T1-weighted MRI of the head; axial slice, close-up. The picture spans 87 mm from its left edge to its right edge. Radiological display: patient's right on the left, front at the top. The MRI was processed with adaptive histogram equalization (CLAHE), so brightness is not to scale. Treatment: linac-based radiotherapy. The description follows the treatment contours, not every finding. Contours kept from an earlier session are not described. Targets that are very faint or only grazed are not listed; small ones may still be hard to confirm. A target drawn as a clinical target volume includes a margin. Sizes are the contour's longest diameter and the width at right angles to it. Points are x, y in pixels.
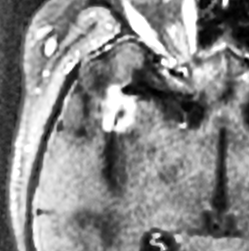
A metastasis in the right temporal lobe measures 17 x 13 mm; position: (119, 112).